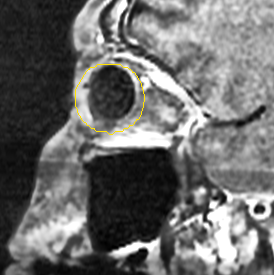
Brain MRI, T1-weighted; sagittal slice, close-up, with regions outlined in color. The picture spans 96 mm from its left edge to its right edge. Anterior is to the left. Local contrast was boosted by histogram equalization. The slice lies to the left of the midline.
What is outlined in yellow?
The left eye.